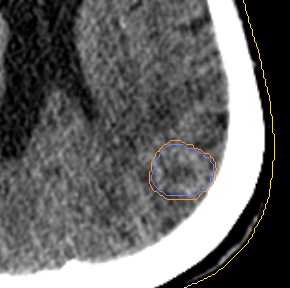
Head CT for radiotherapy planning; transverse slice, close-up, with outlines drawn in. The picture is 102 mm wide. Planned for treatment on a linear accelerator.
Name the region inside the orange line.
The combined planning target volume of several targets.
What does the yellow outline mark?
The external contour of the head.
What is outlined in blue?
The gross tumor volume (GTV) of a metastasis in the left parietal lobe.